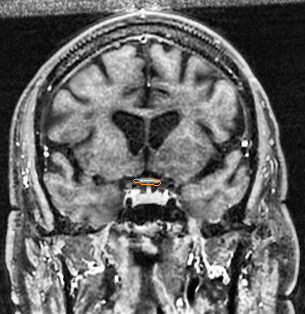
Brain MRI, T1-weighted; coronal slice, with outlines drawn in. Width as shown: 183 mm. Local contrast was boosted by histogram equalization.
{"orange": "the optic chiasm"}